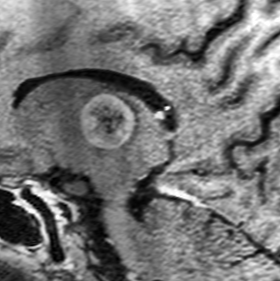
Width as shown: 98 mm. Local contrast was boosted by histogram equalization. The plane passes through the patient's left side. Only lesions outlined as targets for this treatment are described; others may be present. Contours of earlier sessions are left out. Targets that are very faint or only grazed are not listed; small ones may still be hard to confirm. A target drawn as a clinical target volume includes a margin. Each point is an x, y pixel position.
Findings: Head MRI for radiotherapy planning, sagittal image, close-up. There is a metastasis in the left thalamus, 20 x 18 mm, at (107, 121).
Impression: Metastasis in the left thalamus.